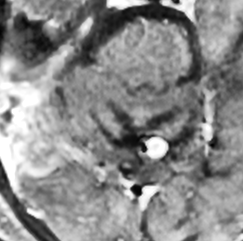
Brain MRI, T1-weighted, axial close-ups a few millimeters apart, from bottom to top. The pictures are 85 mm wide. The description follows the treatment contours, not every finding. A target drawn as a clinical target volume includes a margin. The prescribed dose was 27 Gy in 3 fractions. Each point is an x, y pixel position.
Axial: 8 mm across and 7 mm from front to back.
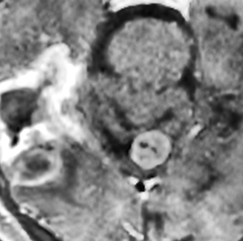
Axial: 13 mm across and 13 mm from front to back, (151, 149).
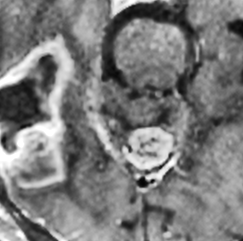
Axial: 18 mm across and 15 mm from front to back, (148, 149).
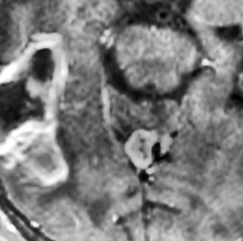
Axial: 17 mm across and 15 mm from front to back.
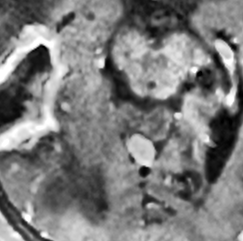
Axial: 10 mm across and 12 mm from front to back, (140, 148).
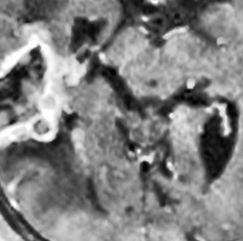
Axial: 8 mm across and 6 mm from front to back, (144, 155).
- The metastasis in the cerebellar vermis measures 18 mm from side to side, 16 mm from front to back and 22 mm in height, with a volume of 2.0 mL.